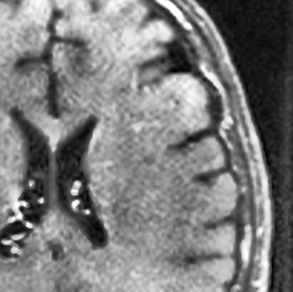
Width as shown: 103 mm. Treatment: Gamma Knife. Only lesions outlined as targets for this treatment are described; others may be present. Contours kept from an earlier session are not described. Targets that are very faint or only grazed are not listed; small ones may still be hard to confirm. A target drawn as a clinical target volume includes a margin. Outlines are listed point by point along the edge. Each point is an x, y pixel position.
- T1-weighted brain MRI for radiotherapy planning, axial image, close-up.
- A metastasis in the left frontal lobe, 3 mm: outline 137,124 144,127 140,132 135,131 135,125.